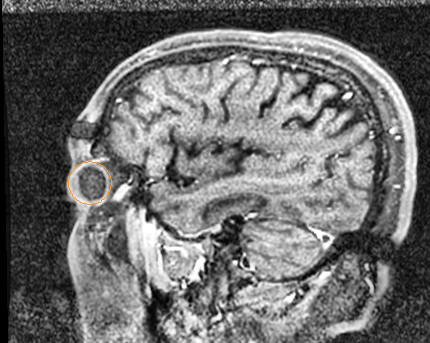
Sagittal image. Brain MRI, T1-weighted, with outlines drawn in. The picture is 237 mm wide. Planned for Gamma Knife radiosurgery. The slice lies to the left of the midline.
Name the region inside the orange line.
The left eye.